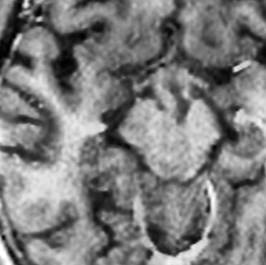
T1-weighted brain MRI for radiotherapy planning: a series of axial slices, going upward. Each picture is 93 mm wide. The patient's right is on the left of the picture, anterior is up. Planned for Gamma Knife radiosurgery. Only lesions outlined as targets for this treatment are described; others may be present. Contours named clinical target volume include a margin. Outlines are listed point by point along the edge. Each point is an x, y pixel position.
Axial: 11 mm across and 11 mm from front to back (largest piece).
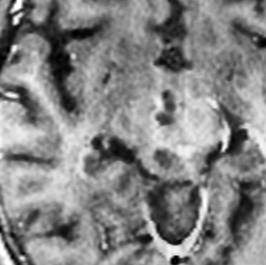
Axial: 17 mm across and 30 mm from front to back, outline 165,84 182,93 194,140 193,157 176,170 150,168 145,156 153,143 150,105.
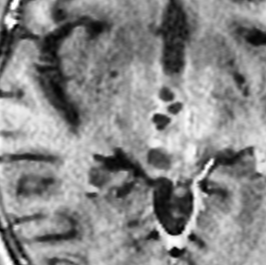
Axial: 19 mm across and 32 mm from front to back, outline 159,84 173,84 191,102 196,151 188,168 167,175 142,164 147,97.
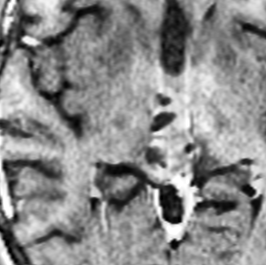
Axial: 20 mm across and 33 mm from front to back.
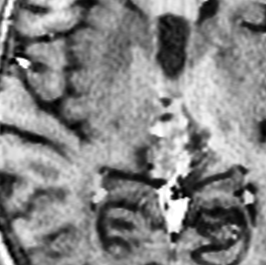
Axial: 18 mm across and 34 mm from front to back.
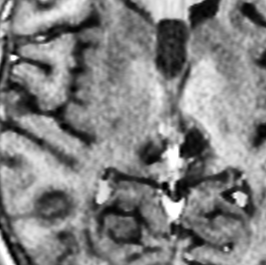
Axial: 14 mm across and 28 mm from front to back.
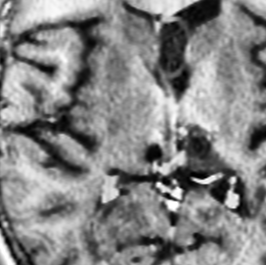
Axial: 15 mm across and 12 mm from front to back, outline 159,143 182,144 183,148 191,150 191,161 182,167 175,167 176,175 156,175 148,166 165,158 164,156 156,154 156,145.
Target: a tumor, 21 x 37 x 26 mm (transverse, anteroposterior, craniocaudal), 6.4 mL. It abuts the brainstem.